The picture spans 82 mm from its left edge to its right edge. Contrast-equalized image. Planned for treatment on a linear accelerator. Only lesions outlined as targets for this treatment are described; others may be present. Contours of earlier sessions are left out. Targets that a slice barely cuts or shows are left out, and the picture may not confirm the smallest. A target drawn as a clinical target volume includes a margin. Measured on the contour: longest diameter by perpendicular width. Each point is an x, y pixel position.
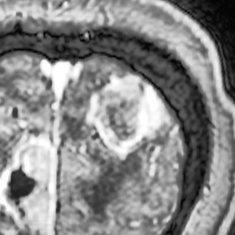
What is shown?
Coronal image, close-up. Brain MRI, T1-weighted.
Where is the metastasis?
There is a metastasis in the left parietal lobe, 30 mm, at (127, 110).